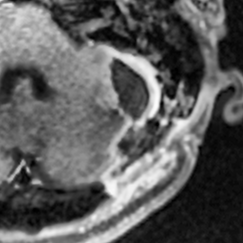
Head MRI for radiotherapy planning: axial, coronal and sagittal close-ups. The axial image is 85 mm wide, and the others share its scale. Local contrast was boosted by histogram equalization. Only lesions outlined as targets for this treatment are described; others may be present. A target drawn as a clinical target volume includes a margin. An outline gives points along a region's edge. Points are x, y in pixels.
Axial: 21 mm across and 44 mm from front to back, outline 104,46 139,55 158,67 162,87 157,116 162,121 162,148 124,173 111,173 107,167 110,143 120,128 112,114 119,109 105,92.
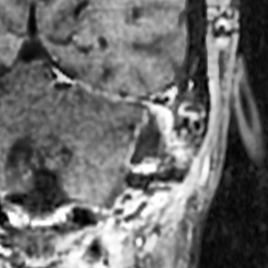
Coronal: 20 mm wide and 28 mm high (largest piece).
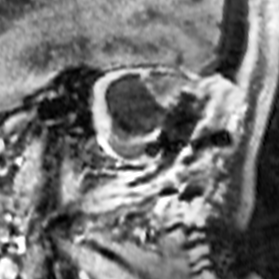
Sagittal: 44 mm from front to back and 28 mm high (largest piece), outline 163,60 171,64 155,76 160,81 155,88 163,94 180,81 210,87 215,92 211,99 214,104 209,106 214,109 209,116 214,125 196,141 147,141 145,135 95,137 92,127 98,113 91,107 95,77; outline 143,143 192,143 193,146 185,156 143,166 137,162 144,157 141,156 141,147 145,146.
- The surgical cavity in the left cerebellar hemisphere measures 31 mm from side to side, 50 mm from front to back and 38 mm in height, with a volume of 15.1 mL.